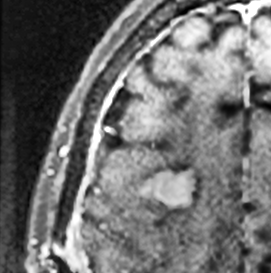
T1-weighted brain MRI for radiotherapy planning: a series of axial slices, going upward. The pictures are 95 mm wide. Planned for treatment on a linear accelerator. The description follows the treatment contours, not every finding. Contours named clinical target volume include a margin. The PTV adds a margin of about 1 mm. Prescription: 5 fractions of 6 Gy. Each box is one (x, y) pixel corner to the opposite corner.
Axial: 20 mm across and 13 mm from front to back, box (143, 169) to (199, 205).
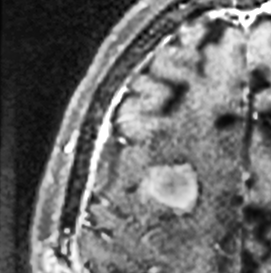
Axial: 20 mm across and 16 mm from front to back (largest piece).
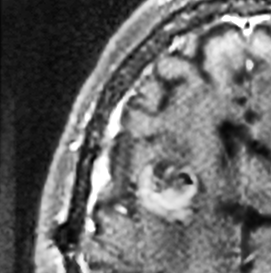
Axial: 16 mm across and 41 mm from front to back (largest piece).
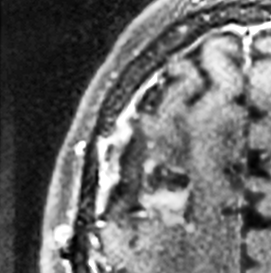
Axial: 34 mm across and 41 mm from front to back.
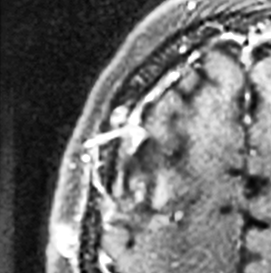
Axial: 31 mm across and 39 mm from front to back, box (104, 121) to (192, 231).
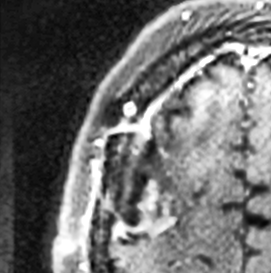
Axial: 22 mm across and 47 mm from front to back, box (113, 111) to (177, 244).
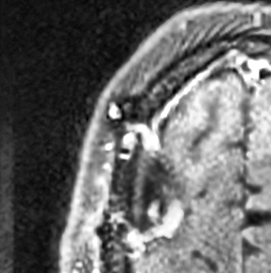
Axial: 20 mm across and 41 mm from front to back, box (128, 126) to (186, 242).
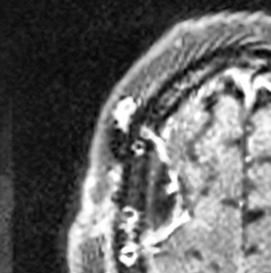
Axial: 16 mm across and 43 mm from front to back.
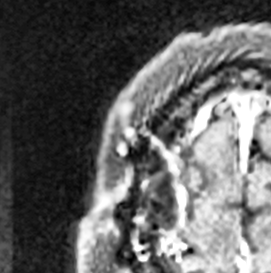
Axial: 13 mm across and 40 mm from front to back, box (154, 141) to (190, 255).
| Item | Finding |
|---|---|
| Target | surgical cavity in the right frontal region, 40 x 56 x 31 mm, 14.5 mL |